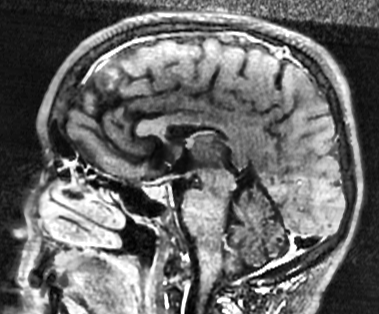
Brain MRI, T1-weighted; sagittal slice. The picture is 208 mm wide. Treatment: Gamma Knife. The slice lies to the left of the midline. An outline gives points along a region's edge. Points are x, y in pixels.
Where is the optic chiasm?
outline 161,177 167,177 161,184 154,183
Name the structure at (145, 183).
The left optic nerve.
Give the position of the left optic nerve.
outline 142,182 155,182 156,185 144,185